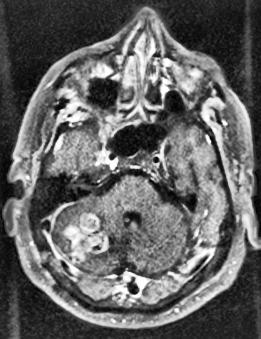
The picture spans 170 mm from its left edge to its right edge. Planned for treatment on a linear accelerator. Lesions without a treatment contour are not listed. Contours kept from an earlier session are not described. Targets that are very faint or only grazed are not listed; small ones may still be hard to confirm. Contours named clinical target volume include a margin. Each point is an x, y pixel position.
T1-weighted brain MRI for radiotherapy planning, axial image. A metastasis in the right temporal lobe measures 11 x 4 mm; position: (58, 144). Brainstem: (130, 194). Right cochlea: (81, 181).